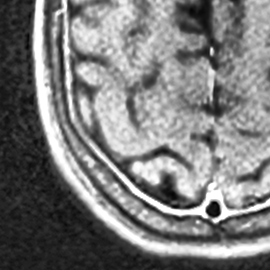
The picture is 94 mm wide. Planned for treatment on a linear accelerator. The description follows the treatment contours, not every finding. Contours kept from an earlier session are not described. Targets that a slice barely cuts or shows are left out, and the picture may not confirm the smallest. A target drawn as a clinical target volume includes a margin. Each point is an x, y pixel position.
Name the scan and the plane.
T1-weighted MRI of the head, axial image, close-up.
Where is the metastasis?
A metastasis in the right parietal lobe measures 5 mm; position: (138, 168).